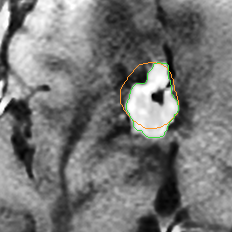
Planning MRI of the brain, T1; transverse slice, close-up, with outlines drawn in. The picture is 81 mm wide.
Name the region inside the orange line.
The prescription isodose surface of an earlier Gamma Knife session (17 Gy, 50% line).
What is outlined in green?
The gross tumor volume (GTV) of a metastasis in or next to the ventricles.